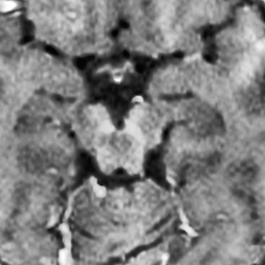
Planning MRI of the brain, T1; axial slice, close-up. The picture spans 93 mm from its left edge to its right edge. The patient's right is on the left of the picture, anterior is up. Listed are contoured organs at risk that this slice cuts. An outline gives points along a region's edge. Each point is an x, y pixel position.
Left optic tract: outline 133,64 143,69 146,76 142,80 132,74. Position of the right optic tract: outline 94,70 98,70 103,76 100,77 96,83 88,83 87,76. Brainstem: outline 95,95 112,108 112,117 119,123 133,96 146,96 156,108 165,135 149,154 140,176 104,176 94,155 81,149 81,114.